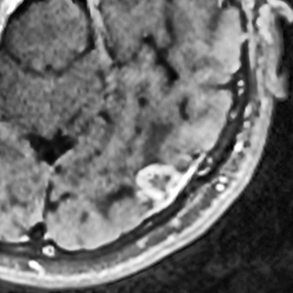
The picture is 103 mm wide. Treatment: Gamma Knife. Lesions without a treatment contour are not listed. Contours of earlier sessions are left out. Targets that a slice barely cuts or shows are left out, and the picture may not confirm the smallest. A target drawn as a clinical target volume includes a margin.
Findings: Transverse image, close-up. T1-weighted MRI of the head. A metastasis of 18 x 15 mm lies on the left.
Impression: Metastasis on the left.